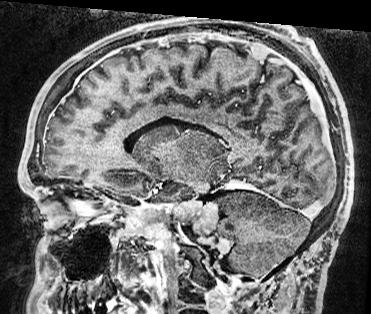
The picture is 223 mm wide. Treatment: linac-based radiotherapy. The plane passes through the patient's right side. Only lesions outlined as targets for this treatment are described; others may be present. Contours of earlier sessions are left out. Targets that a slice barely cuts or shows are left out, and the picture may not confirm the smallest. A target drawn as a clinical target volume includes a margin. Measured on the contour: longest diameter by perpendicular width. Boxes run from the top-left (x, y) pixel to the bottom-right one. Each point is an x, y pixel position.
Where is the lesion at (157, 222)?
A tumor on the right measures 70 x 40 mm.
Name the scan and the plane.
T1-weighted brain MRI for radiotherapy planning, sagittal image.
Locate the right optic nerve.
box (100, 201) to (118, 208)